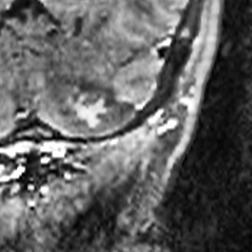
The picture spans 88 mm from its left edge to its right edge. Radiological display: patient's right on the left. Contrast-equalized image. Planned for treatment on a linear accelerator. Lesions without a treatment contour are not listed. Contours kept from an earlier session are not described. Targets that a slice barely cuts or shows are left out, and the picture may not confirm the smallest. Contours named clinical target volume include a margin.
{"study": "T1-weighted brain MRI for radiotherapy planning; coronal slice, close-up", "target": "metastasis in the left cerebellar hemisphere, 11 x 10 mm"}